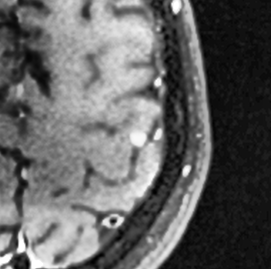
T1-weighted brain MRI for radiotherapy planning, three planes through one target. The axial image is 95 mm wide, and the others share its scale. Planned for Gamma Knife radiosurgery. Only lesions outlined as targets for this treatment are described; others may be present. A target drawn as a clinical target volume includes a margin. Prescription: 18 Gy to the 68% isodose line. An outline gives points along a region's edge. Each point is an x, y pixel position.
Axial: 6 mm across and 5 mm from front to back, outline 131,133 144,133 146,141 142,146 136,146 131,142.
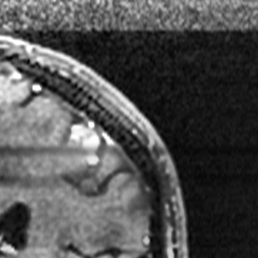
Coronal: 5 mm wide and 10 mm high, outline 92,136 98,136 98,145 94,152 98,162 95,165 89,165 87,162 89,154 83,148 83,142 84,139 90,139.
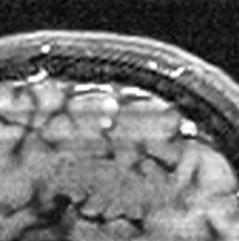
Sagittal: 6 mm from front to back and 10 mm high, outline 106,99 114,99 117,110 109,117 110,127 102,128 101,117 105,115 104,102.
- Target: a metastasis in the left frontoparietal region, 6 x 6 x 10 mm (transverse, anteroposterior, craniocaudal), 0.11 mL.